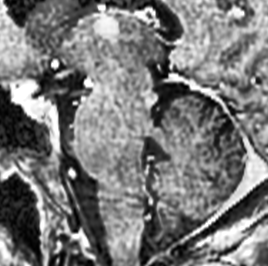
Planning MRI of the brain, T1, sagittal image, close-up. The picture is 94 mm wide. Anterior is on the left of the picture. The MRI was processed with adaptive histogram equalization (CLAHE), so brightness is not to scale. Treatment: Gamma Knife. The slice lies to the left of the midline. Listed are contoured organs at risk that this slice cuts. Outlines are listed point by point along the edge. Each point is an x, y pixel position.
Findings: Position of the left optic nerve: outline 13,82 28,82 28,85 21,91 9,91. Left optic tract: outline 60,70 71,70 71,74 70,76 57,76.